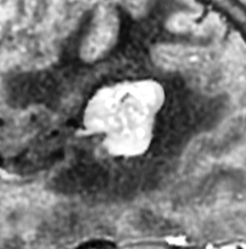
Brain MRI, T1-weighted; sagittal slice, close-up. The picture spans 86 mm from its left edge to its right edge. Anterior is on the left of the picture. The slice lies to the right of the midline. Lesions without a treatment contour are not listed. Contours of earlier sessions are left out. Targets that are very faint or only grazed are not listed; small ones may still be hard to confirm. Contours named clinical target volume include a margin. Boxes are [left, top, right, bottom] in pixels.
- There is a metastasis on the right, 33 x 27 mm, at box [80, 82, 164, 162].